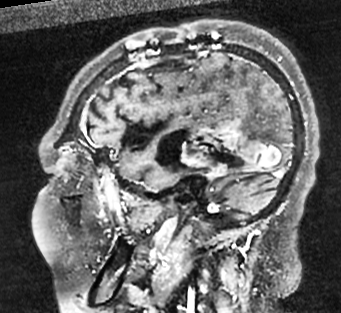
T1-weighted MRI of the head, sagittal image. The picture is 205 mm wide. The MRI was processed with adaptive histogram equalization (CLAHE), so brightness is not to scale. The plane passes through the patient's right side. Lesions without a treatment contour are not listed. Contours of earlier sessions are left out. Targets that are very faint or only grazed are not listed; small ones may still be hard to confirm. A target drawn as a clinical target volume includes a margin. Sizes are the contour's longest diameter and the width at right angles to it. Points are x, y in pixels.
A resection cavity in the right frontal region, 52 x 12 mm: (166, 64). A surgical cavity in the right temporal region, 76 x 35 mm: (222, 148).